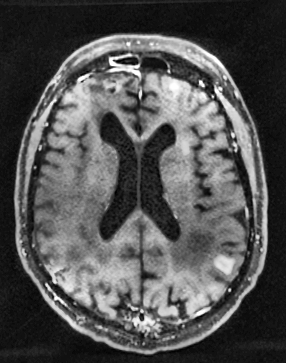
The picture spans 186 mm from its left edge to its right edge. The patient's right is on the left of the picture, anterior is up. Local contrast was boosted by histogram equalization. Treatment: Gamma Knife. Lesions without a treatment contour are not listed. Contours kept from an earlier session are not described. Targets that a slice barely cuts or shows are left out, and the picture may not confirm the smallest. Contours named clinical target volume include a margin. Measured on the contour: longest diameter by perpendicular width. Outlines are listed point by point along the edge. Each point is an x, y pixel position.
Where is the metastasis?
A metastasis in the left internal capsule measures 9 x 5 mm; position: outline (183, 140) (190, 144) (188, 155) (181, 150).
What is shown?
Axial image. T1-weighted brain MRI for radiotherapy planning.